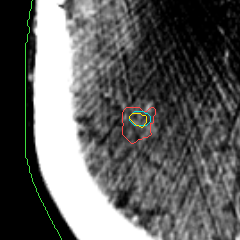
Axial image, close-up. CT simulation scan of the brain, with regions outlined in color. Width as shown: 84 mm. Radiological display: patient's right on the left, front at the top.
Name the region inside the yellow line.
The contour of a metastasis in the right precentral gyrus, treated in an earlier session.
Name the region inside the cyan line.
The prescription isodose surface of an earlier Gamma Knife session (18 Gy, 60% line).
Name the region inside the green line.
The external contour of the head.
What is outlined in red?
The gross tumor volume (GTV) of a metastasis in the right precentral gyrus.